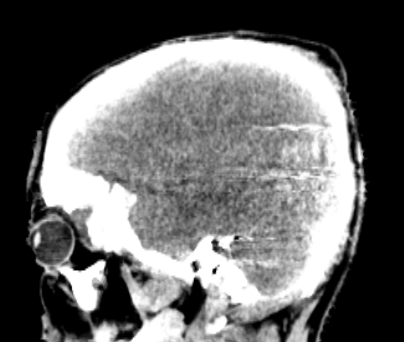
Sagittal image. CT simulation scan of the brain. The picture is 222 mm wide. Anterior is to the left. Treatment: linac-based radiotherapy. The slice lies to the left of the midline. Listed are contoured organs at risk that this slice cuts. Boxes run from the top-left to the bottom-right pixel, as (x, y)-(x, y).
Findings: The left lens is at box (35, 228)-(42, 247). The left eye is at box (28, 212)-(77, 267).